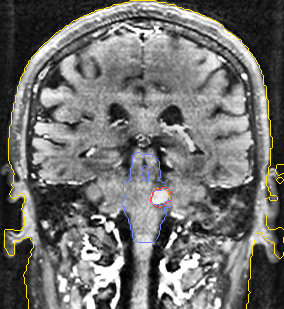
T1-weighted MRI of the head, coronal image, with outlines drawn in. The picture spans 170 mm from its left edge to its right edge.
- Orange: the gross tumor volume (GTV) of a metastasis in the left posterior fossa.
- Red: the planning target volume (PTV).
- Yellow: the external contour of the head.
- Blue: the brainstem.